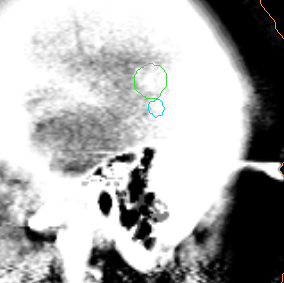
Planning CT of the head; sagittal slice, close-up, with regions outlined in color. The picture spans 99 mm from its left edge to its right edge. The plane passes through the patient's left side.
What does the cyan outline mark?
The gross tumor volume (GTV) of a metastasis in the left posterior temporal lobe.
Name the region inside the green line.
The gross tumor volume (GTV) of a metastasis in the left posterior temporal lobe.
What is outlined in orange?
The external contour of the head.